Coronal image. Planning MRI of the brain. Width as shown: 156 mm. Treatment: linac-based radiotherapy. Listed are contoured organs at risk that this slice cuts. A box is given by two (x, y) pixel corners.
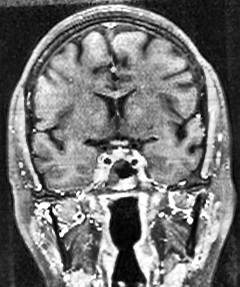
Position of the optic chiasm: box (110, 141)-(127, 148).